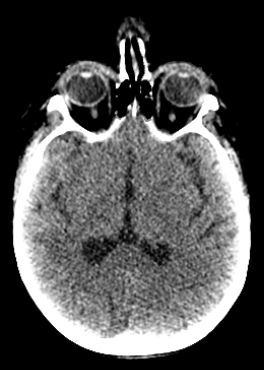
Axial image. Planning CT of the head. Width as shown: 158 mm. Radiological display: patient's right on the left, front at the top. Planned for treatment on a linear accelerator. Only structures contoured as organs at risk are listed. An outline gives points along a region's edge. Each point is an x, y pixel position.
Right eye: outline (82, 61) (99, 64) (111, 82) (104, 100) (92, 108) (71, 104) (63, 90) (67, 71). Right lens: outline (84, 71) (90, 72) (91, 73) (91, 76) (90, 77) (85, 77) (81, 73). Position of the left eye: outline (178, 62) (196, 66) (206, 81) (202, 100) (188, 109) (172, 107) (159, 92) (160, 77).